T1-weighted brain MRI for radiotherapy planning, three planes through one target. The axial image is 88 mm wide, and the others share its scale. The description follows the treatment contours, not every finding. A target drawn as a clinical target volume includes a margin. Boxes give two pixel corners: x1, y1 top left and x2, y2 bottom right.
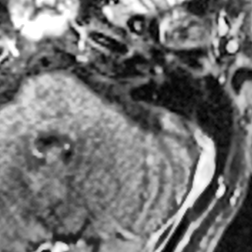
Axial: 2 mm across and 3 mm from front to back.
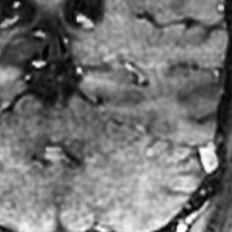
Coronal: 2 mm wide and 2 mm high, box x1=147 y1=150 x2=154 y2=156.
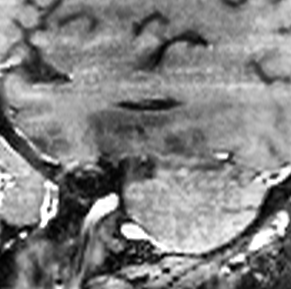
Sagittal: 3 mm from front to back and 2 mm high, box x1=179 y1=170 x2=187 y2=176.
- The metastasis in the left cerebellar hemisphere measures 2 mm from side to side, 3 mm from front to back and 2 mm in height, with a volume of 0.010 mL.